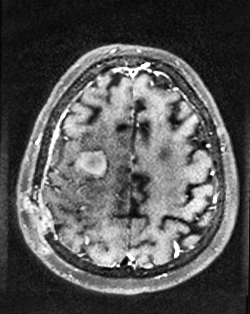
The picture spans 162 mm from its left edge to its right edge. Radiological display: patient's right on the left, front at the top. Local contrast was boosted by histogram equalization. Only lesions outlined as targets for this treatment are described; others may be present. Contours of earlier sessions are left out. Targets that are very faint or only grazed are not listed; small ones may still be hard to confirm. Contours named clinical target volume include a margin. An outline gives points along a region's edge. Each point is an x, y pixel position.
Brain MRI, T1-weighted; axial slice. A resection cavity in the right frontal region, 20 x 18 mm: outline 60,130 63,131 62,155 55,162 53,167 49,167 48,161 51,157 53,144; outline 96,151 104,151 106,154 108,168 104,175 98,176 96,174 88,172 83,167 77,167 78,161 83,157 83,153 94,153.